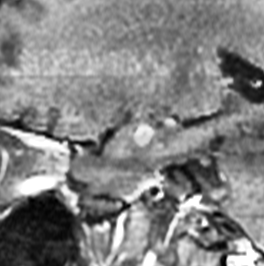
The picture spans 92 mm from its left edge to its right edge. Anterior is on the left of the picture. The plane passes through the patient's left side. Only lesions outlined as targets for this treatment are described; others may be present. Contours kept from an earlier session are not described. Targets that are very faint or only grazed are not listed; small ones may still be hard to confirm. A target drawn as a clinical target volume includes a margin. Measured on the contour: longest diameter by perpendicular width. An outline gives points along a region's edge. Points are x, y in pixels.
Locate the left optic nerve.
outline (33, 153) (48, 153) (54, 167) (41, 168) (39, 165) (35, 165) (31, 162)
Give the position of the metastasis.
There is a metastasis in the left temporal lobe, 8 x 6 mm, at outline (139, 125) (148, 125) (150, 128) (152, 135) (147, 145) (139, 145) (135, 139).
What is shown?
Sagittal image, close-up. Planning MRI of the brain.